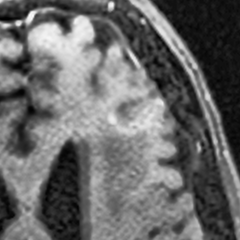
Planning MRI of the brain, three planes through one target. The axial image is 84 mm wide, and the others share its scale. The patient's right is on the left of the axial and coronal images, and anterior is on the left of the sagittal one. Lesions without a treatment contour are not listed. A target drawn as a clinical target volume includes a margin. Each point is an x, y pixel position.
Axial: 2 mm across and 2 mm from front to back, (112, 122).
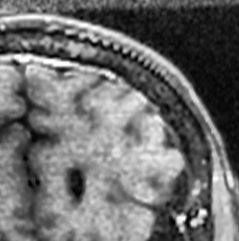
Coronal: 2 mm wide and 2 mm high.
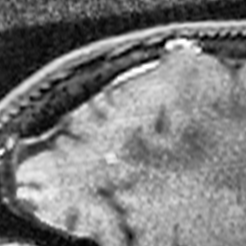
Sagittal: 2 mm from front to back and 2 mm high, (114, 156).
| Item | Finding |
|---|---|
| Target | metastasis in the left frontal lobe, 2 x 2 x 2 mm, 0.008 mL |